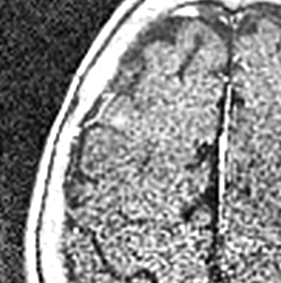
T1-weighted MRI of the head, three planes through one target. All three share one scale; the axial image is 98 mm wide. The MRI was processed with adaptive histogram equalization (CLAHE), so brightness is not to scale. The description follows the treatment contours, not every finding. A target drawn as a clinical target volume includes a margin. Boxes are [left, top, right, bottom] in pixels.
Axial: 5 mm across and 6 mm from front to back, box [110, 111, 125, 128].
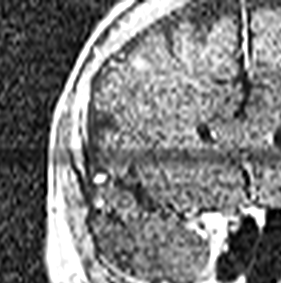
Coronal: 5 mm wide and 6 mm high, box [130, 54, 145, 71].
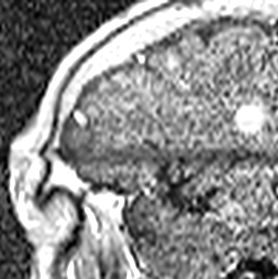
Sagittal: 5 mm from front to back and 6 mm high, box [165, 54, 179, 71].
Findings: The metastasis on the right measures 5 mm from side to side, 6 mm from front to back and 6 mm in height, with a volume of 0.08 mL.